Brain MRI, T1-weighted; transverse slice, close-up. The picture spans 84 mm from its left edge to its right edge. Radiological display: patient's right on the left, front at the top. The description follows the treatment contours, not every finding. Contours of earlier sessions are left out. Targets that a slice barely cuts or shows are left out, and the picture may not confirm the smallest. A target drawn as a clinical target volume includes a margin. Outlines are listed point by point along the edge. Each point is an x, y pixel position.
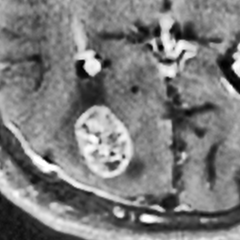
There is a metastasis in the right parieto-occipital region, 26 x 19 mm, at outline 91,107 109,109 130,132 132,158 118,177 93,175 76,147 74,123.